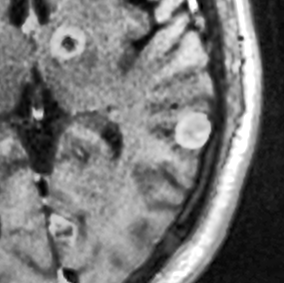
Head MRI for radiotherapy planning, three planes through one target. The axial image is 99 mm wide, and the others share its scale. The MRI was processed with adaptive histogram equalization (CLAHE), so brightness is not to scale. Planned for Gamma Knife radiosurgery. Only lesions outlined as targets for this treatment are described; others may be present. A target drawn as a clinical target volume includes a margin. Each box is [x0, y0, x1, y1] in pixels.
Axial: 12 mm across and 13 mm from front to back.
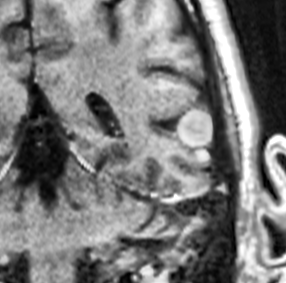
Coronal: 12 mm wide and 13 mm high, box [178, 109, 212, 147].
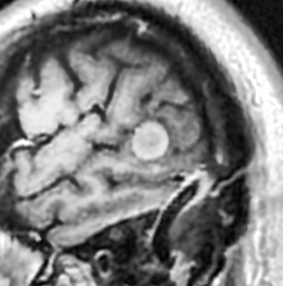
Sagittal: 13 mm from front to back and 14 mm high, box [132, 121, 168, 160].
Target: a metastasis in the left posterior temporal lobe, 12 x 13 x 14 mm (transverse, anteroposterior, craniocaudal), 1.0 mL.